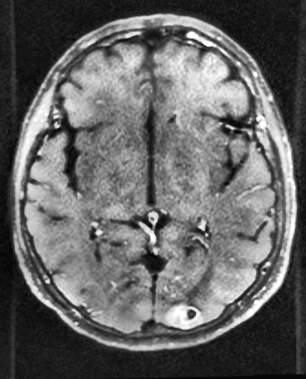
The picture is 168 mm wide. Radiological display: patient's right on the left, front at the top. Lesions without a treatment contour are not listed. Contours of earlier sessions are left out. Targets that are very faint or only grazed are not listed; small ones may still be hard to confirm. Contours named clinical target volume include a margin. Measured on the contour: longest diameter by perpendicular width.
{"study": "T1-weighted MRI of the head; axial slice", "target": "metastasis in the left occipital lobe, 22 x 15 mm"}